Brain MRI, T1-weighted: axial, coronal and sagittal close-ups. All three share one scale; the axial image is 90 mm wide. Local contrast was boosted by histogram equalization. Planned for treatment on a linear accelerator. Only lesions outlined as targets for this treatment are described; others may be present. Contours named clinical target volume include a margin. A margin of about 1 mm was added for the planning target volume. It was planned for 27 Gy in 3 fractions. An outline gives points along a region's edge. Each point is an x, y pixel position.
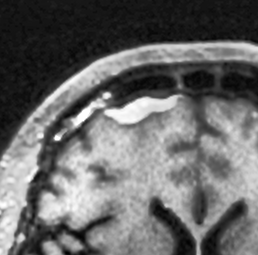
Axial: 26 mm across and 9 mm from front to back, outline 181,94 183,95 174,103 174,106 166,111 149,111 144,116 139,116 137,121 119,121 116,116 108,114 112,106 126,106 129,101 136,101 141,96 164,100.
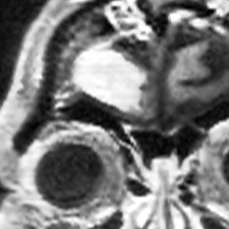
Coronal: 25 mm wide and 26 mm high.
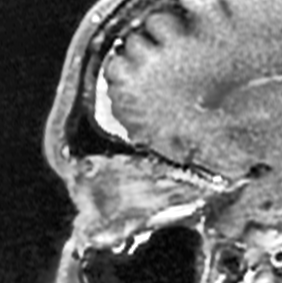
Sagittal: 12 mm from front to back and 25 mm high.
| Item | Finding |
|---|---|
| Target | metastasis in the right frontal lobe, 28 x 13 x 27 mm, 1.9 mL |